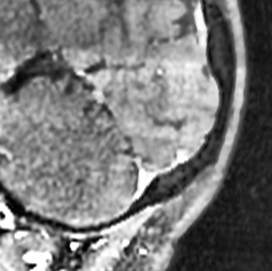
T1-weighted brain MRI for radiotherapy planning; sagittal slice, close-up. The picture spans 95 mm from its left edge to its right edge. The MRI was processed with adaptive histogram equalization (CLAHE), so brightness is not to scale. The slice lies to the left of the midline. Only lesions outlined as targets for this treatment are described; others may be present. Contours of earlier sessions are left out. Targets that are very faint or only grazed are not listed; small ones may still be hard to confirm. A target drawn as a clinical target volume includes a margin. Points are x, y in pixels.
There is a metastasis on the left, 5 mm, at (182, 155).